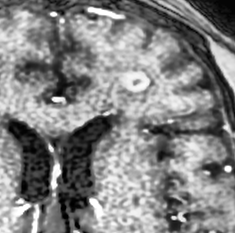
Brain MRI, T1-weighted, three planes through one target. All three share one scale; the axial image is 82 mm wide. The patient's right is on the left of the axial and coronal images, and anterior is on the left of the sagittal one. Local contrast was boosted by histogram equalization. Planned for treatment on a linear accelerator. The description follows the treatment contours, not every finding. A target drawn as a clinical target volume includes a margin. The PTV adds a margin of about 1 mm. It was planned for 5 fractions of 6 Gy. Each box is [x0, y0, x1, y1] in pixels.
Axial: 10 mm across and 7 mm from front to back, box [120, 72, 148, 91].
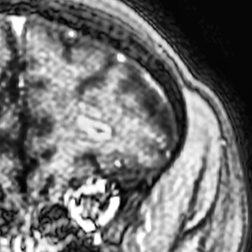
Coronal: 11 mm wide and 8 mm high, box [79, 119, 111, 142].
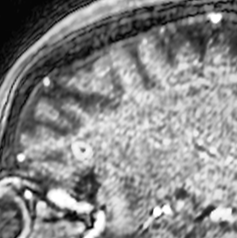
Sagittal: 7 mm from front to back and 7 mm high, box [72, 142, 91, 162].
The metastasis in the left frontal lobe measures 11 mm from side to side, 8 mm from front to back and 8 mm in height, with a volume of 0.26 mL.